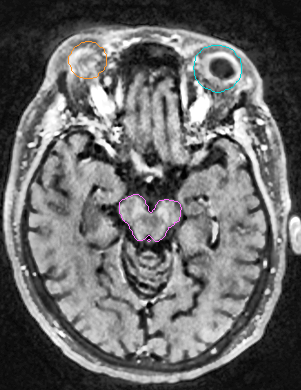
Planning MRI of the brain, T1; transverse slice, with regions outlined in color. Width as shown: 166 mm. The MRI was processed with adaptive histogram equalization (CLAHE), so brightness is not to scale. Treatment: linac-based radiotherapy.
- Orange: the right eye.
- Cyan: the left eye.
- Magenta: the brainstem.